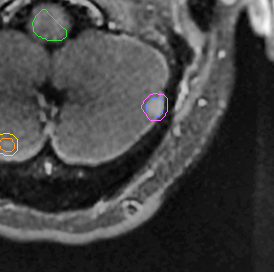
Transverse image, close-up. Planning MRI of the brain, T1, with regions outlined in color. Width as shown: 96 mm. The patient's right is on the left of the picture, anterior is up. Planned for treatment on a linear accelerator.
- Blue: the gross tumor volume (GTV) of a metastasis in the left cerebellar hemisphere.
- Orange: the gross tumor volume (GTV) of a metastasis in the right cerebellar hemisphere.
- Yellow: the planning target volume (PTV).
- Magenta: the planning target volume (PTV).
- Green: the brainstem.